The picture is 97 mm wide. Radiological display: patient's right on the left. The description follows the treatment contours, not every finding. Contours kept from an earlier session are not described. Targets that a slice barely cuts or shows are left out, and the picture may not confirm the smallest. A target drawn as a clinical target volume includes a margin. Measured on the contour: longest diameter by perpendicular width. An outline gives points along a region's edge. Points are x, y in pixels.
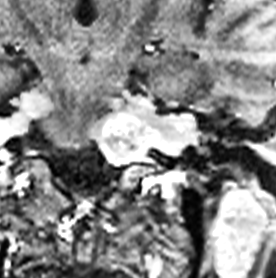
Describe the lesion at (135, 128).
There is a tumor on the left, 38 x 28 mm.
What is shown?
Brain MRI, T1-weighted; coronal slice, close-up.
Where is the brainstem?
outline 41,45 134,45 146,57 90,130 92,148 64,151 46,136 32,104 42,76 35,64